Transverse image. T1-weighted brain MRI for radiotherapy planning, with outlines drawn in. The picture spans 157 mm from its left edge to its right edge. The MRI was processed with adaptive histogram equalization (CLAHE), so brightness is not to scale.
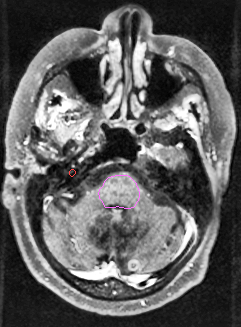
- Red: the right cochlea.
- Magenta: the brainstem.